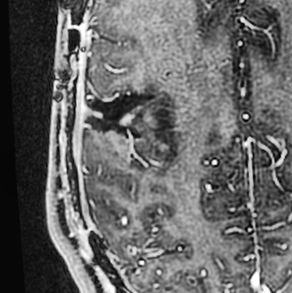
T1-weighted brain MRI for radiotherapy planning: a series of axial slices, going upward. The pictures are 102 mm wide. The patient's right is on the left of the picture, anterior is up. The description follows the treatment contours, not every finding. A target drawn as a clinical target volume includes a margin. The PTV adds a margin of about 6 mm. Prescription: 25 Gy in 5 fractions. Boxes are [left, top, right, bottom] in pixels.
Axial: 19 mm across and 19 mm from front to back, box [101, 107, 156, 160].
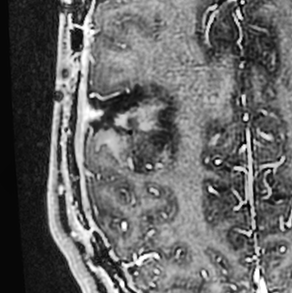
Axial: 26 mm across and 23 mm from front to back, box [93, 99, 166, 164].
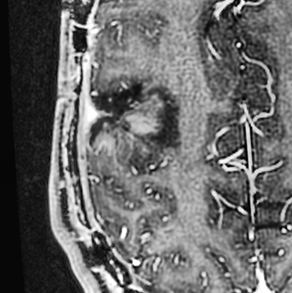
Axial: 23 mm across and 20 mm from front to back, box [93, 103, 160, 160].
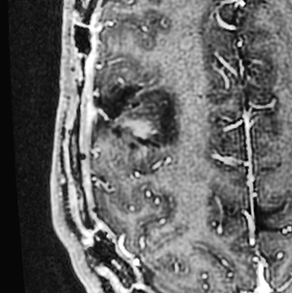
Axial: 22 mm across and 17 mm from front to back, box [96, 111, 158, 161].
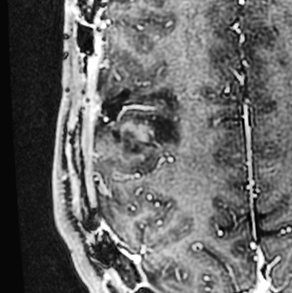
Axial: 19 mm across and 15 mm from front to back, box [99, 120, 154, 164].
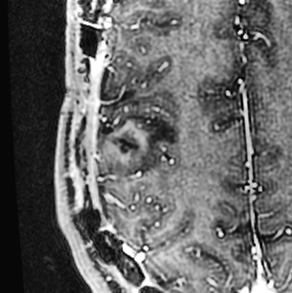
Axial: 16 mm across and 15 mm from front to back, box [105, 120, 151, 164].
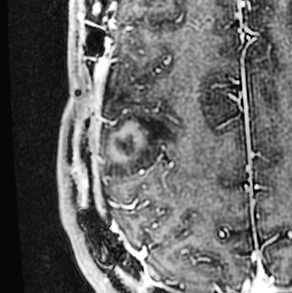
Axial: 14 mm across and 16 mm from front to back, box [107, 120, 148, 166].
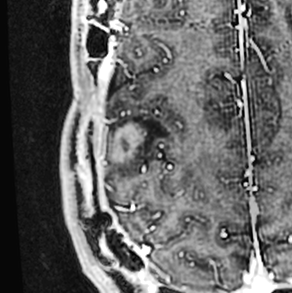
Axial: 12 mm across and 15 mm from front to back.
{"target": "tumor in the right frontoparietal region, 26 x 23 x 20 mm, 3.8 mL"}